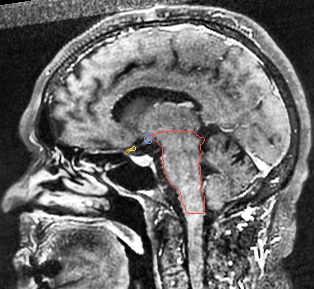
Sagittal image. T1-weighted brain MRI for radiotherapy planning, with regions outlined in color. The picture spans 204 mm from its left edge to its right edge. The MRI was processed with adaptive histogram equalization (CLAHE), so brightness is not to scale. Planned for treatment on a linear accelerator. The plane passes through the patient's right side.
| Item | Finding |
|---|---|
| Red | the brainstem |
| Orange | the right optic nerve |
| Blue | the right optic tract |
| Yellow | the optic chiasm |